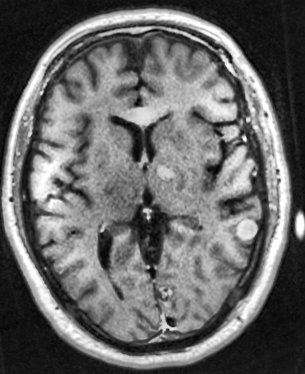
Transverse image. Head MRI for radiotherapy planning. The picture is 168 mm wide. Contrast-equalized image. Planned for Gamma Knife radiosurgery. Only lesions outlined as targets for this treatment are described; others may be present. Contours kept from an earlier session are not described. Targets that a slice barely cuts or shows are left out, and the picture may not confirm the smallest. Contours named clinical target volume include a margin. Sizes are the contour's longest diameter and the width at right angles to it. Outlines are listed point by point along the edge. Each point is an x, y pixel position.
There is a metastasis in the left posterior temporal lobe, 12 mm, at outline 243,219 253,220 257,225 257,233 251,239 244,240 237,235 237,226.